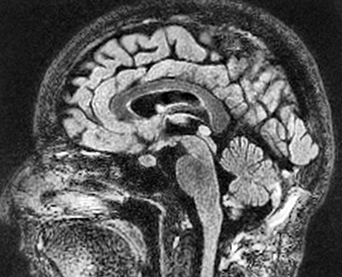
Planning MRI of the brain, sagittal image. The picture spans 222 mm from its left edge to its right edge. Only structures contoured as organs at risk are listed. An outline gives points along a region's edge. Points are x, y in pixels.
- Optic chiasm: outline (154, 144) (157, 144) (158, 145) (156, 149) (149, 149) (149, 147) (152, 146).
- Brainstem: outline (188, 135) (206, 135) (218, 147) (217, 155) (211, 153) (220, 186) (217, 198) (224, 214) (224, 221) (217, 226) (204, 224) (197, 211) (197, 200) (187, 194) (176, 174) (176, 159) (185, 151) (180, 139).